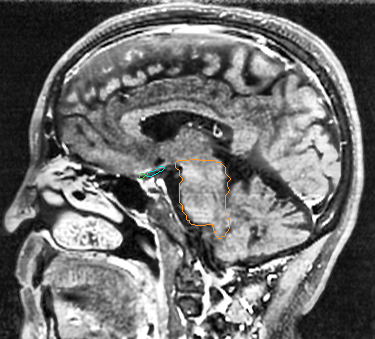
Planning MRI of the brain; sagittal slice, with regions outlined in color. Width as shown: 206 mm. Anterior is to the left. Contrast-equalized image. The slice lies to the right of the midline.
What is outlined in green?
The right optic nerve.
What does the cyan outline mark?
The optic chiasm.
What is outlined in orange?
The brainstem.